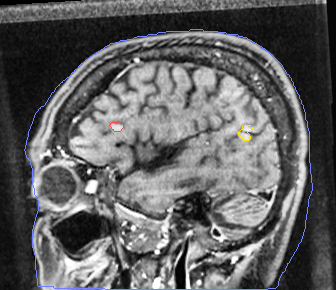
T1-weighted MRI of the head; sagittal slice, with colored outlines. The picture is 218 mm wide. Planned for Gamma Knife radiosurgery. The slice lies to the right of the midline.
- Red: the gross tumor volume (GTV) of a metastasis in the right frontal lobe.
- Yellow: the gross tumor volume (GTV) of a metastasis in the right temporoparietal region.
- Blue: the external contour of the head.